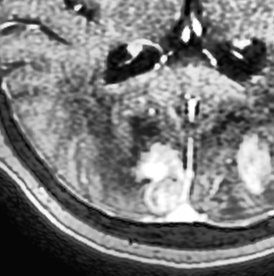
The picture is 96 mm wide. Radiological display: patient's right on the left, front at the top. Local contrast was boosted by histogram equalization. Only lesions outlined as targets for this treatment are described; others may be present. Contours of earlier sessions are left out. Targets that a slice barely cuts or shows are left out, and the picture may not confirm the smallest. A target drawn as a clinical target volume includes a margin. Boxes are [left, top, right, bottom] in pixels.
Findings: Transverse image, close-up. Planning MRI of the brain, T1. A metastasis in the right parieto-occipital region measures 26 x 19 mm; position: box [136, 144, 193, 214].
Impression: Metastasis in the right parieto-occipital region.